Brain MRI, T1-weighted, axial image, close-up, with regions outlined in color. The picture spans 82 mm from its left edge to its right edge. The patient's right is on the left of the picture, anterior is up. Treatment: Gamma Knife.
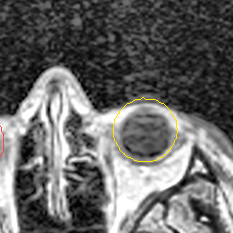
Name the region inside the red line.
The right eye.
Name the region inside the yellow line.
The left eye.